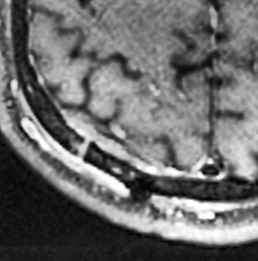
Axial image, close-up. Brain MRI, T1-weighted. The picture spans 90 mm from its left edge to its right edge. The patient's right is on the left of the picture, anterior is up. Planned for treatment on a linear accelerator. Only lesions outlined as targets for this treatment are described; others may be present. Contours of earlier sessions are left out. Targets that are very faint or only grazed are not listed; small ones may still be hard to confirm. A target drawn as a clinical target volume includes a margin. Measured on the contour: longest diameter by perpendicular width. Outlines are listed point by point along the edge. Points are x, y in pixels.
- A metastasis in the right parietal lobe measures 17 x 12 mm; position: outline 148,87 163,87 169,95 169,108 159,118 159,128 155,132 146,132 132,116 135,100.